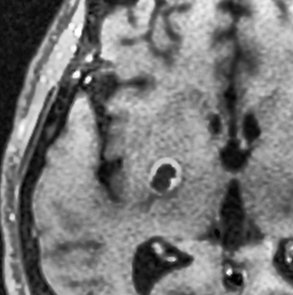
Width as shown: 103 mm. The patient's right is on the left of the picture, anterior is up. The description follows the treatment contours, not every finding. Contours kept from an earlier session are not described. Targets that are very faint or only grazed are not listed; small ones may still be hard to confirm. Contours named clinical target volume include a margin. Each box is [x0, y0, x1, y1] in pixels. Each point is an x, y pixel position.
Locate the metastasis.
A metastasis in the right thalamus measures 15 x 12 mm; position: box [148, 157, 182, 196].
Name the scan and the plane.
T1-weighted MRI of the head; transverse slice, close-up.